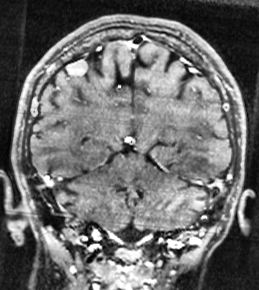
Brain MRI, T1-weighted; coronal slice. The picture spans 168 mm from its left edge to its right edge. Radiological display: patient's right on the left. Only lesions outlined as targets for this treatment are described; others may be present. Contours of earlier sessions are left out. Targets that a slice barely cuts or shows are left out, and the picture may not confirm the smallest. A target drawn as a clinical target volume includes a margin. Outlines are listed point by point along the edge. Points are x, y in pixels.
- A metastasis in the right parietal lobe measures 14 x 11 mm; position: outline 79,59 86,61 87,70 83,75 70,74 66,66.
- There is a metastasis in the left temporal lobe, 3 mm, at outline 208,159 212,160 212,162 209,163.